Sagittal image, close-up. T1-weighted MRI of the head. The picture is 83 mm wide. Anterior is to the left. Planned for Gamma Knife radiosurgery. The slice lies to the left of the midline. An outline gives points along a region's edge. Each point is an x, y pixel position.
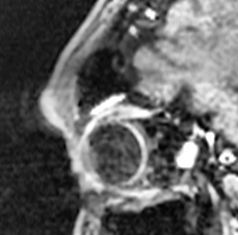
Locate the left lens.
outline (81, 150) (86, 150) (89, 154) (91, 161) (88, 168) (85, 168) (80, 161) (79, 153)
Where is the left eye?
outline (83, 109) (119, 109) (143, 130) (147, 161) (131, 189) (93, 197) (62, 173) (60, 135)
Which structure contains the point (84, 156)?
The left lens.